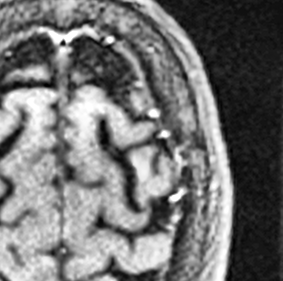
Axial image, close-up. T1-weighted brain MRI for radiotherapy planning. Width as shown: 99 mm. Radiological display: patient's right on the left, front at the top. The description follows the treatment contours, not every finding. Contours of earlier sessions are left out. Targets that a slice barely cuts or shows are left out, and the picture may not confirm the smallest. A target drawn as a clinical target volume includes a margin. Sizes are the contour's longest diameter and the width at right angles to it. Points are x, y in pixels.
- A metastasis in the left frontal lobe measures 7 x 6 mm; position: (142, 171).